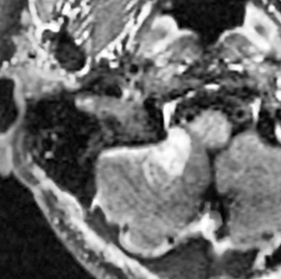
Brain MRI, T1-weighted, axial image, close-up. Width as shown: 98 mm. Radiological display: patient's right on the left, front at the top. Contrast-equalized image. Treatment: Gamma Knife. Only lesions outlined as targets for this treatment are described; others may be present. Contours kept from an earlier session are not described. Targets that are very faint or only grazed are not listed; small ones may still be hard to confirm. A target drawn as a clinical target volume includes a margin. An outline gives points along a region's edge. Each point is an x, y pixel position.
A resection cavity in the right posterior fossa measures 18 x 14 mm; position: outline 175,125 185,128 193,138 186,170 180,176 167,174 151,154.